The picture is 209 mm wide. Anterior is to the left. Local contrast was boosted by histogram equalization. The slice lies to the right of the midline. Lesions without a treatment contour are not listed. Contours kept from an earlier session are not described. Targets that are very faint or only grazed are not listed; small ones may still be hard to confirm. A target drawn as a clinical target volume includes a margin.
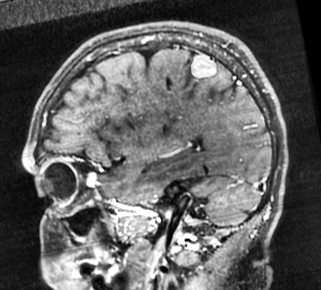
Findings: Sagittal image. T1-weighted brain MRI for radiotherapy planning. A metastasis of 17 mm lies in the right parietal lobe.
Impression: Metastasis in the right parietal lobe.